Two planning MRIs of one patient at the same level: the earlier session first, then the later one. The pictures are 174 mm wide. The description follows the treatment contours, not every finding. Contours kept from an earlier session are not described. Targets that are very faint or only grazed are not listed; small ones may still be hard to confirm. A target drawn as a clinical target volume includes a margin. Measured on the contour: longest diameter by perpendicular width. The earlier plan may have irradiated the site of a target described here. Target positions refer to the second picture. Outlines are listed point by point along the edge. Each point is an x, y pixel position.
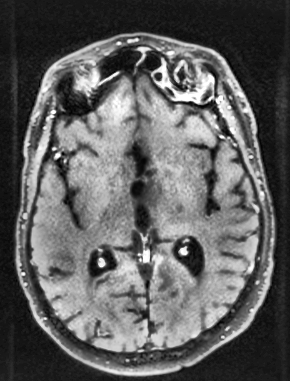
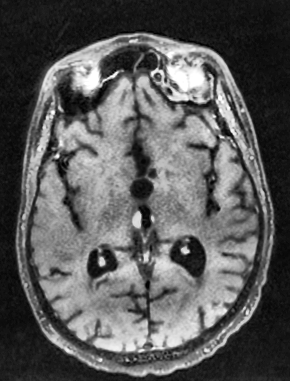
New target on the later scan: a tumor in or next to the ventricles, 10 x 7 mm, position outline 137,210 142,211 142,224 140,227 136,227 132,222 133,214. The earlier plan had no target at this site. On the later scan a tumor on the left was outlined as a new target, 6 mm, position outline 151,213 154,213 154,222 151,221; the earlier plan had no target here.